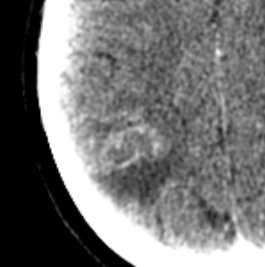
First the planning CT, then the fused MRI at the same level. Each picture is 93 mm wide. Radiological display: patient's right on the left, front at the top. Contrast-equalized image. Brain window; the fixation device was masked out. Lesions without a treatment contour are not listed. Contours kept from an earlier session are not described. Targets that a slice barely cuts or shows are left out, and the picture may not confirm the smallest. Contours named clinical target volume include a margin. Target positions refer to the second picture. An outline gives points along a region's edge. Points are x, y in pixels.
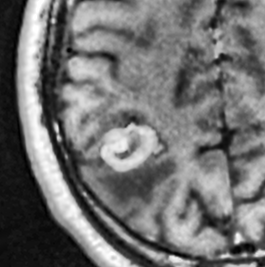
Findings: A metastasis in the right posterior parietal lobe measures 21 x 16 mm; position: outline 131,125 153,130 159,151 128,171 114,171 101,158 103,138 114,128.